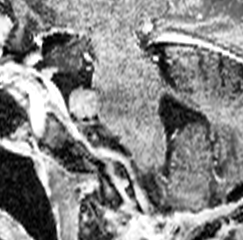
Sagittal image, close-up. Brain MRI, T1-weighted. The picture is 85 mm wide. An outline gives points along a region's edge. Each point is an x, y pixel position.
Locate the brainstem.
outline 90,10 146,20 127,41 146,45 154,57 147,72 156,77 154,89 166,149 166,163 158,171 138,170 122,140 99,121 89,60 105,44 90,39 76,22 80,13